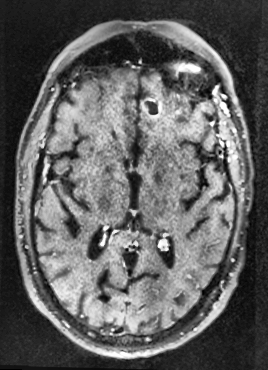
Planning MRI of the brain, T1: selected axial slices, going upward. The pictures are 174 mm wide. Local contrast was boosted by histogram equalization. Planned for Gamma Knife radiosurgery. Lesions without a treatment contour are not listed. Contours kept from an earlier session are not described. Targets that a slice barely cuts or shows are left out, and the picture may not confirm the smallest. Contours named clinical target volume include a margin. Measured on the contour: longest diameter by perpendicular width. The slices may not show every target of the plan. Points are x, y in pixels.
A metastasis in the left frontal lobe measures 14 x 11 mm; position: (151, 107). A metastasis in the left frontal lobe measures 4 mm; position: (178, 113).
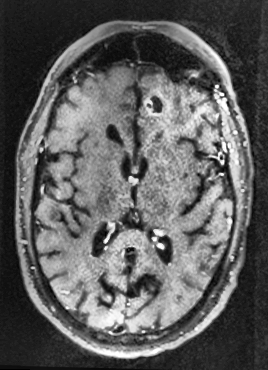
In the left frontal lobe, a metastasis of 16 x 13 mm.
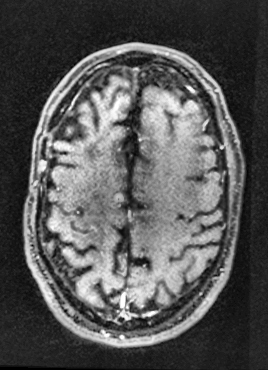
There is a metastasis on the right, 8 mm, at (118, 197); (118, 206).
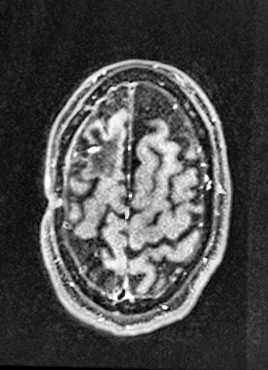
There is a metastasis in the right frontal lobe, 8 x 4 mm.
{"targets": "4, 1.5 mL in all", "largest": "metastasis in the left frontal lobe, 1.2 mL"}